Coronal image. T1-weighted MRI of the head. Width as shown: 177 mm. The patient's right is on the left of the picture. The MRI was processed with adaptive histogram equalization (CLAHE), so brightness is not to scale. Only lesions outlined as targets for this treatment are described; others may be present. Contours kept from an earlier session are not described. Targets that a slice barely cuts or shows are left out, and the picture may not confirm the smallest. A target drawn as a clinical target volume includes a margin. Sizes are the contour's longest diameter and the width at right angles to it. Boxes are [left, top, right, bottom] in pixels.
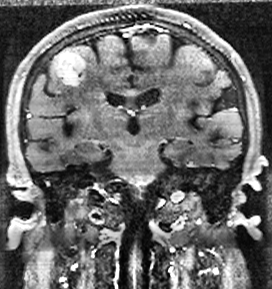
A metastasis in the right frontal lobe measures 24 x 22 mm; position: box [53, 52, 86, 87].